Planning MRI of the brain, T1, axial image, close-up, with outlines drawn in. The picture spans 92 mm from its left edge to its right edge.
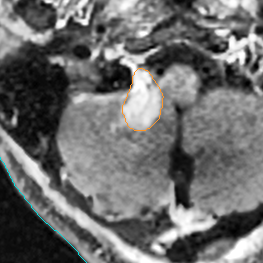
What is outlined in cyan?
The external contour of the head.
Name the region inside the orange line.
The target contour of a surgical cavity in the right posterior fossa.